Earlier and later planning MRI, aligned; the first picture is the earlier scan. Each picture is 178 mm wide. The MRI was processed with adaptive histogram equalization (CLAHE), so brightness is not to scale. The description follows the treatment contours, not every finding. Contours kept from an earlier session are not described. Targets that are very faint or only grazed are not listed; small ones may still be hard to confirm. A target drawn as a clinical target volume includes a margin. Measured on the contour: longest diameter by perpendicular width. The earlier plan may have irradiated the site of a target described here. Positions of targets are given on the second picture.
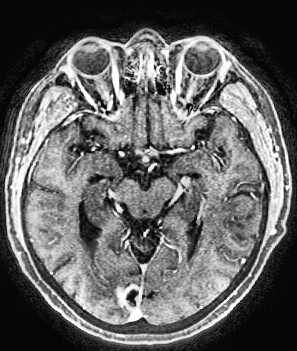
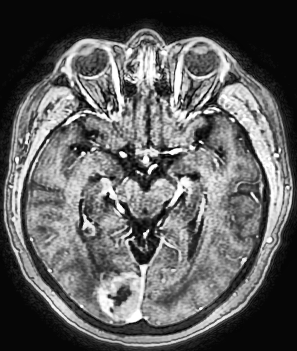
New target on the later scan: a metastasis in the right parieto-occipital region, 32 x 29 mm. The earlier plan had no target at this site.